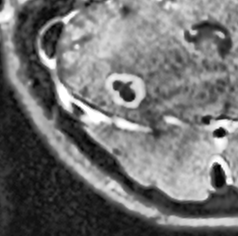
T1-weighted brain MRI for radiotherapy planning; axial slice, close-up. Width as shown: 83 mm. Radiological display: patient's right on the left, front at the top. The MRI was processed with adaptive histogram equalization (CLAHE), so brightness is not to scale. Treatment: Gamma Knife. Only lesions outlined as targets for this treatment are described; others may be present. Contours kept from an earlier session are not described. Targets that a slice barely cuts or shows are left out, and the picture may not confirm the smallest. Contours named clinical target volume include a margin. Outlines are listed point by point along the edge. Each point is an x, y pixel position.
Findings: There is a metastasis in the right cerebellar hemisphere, 16 x 12 mm, at outline 112,73 130,74 141,81 144,98 137,107 118,105 105,89 103,80.
Impression: Metastasis in the right cerebellar hemisphere.